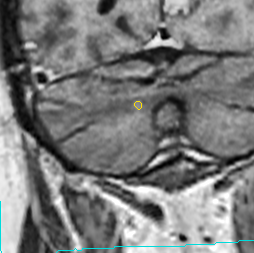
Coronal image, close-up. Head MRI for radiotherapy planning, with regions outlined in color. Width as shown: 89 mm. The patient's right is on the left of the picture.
- Yellow: the gross tumor volume (GTV) of a metastasis in the right cerebellar hemisphere.
- Cyan: the external contour of the head.